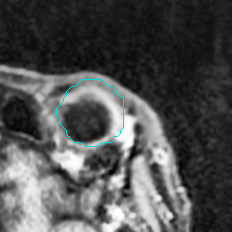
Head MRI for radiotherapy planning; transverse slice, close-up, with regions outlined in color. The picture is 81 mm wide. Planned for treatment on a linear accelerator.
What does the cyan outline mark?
The left eye.